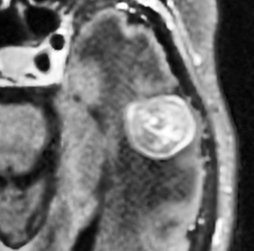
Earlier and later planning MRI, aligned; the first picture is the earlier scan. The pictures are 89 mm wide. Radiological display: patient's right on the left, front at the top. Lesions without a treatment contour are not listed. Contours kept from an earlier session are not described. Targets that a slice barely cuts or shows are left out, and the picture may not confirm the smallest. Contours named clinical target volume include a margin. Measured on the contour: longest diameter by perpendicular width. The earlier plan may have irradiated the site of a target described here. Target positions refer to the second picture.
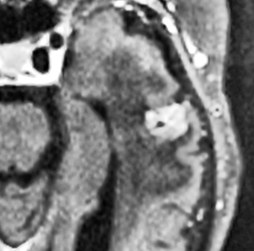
Findings: On the later scan the metastasis in the left temporal lobe was outlined again, 18 x 15 mm. Its outlined volume was 6.1 mL in the earlier plan and is 1.2 mL now.